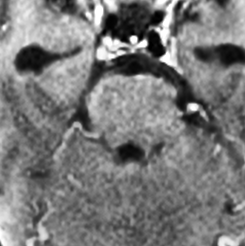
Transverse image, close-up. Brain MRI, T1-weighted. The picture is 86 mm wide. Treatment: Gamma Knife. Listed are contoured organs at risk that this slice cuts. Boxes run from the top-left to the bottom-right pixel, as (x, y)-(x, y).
{"brainstem": "box (74, 74)-(193, 145)"}